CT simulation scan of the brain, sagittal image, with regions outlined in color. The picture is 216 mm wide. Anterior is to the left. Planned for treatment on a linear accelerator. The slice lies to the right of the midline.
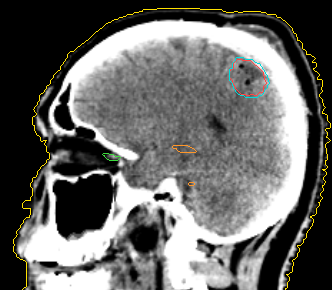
- Red: the gross tumor volume (GTV) of a metastasis in the right parietal lobe.
- Cyan: the planning target volume (PTV).
- Yellow: the external contour of the head.
- Green: the right optic nerve.
- Orange: the brainstem.